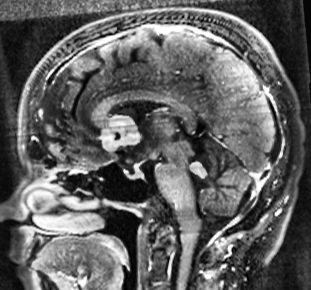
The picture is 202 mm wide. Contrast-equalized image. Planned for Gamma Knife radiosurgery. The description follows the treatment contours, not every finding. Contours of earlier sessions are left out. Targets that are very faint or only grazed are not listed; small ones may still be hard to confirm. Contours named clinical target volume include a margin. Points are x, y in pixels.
{"study": "Sagittal image. Brain MRI, T1-weighted", "target 1": "metastasis in or next to the ventricles, 27 x 25 mm, (121, 131)", "target 2": "metastasis in the left cerebellar hemisphere, 13 x 9 mm, (197, 169)"}